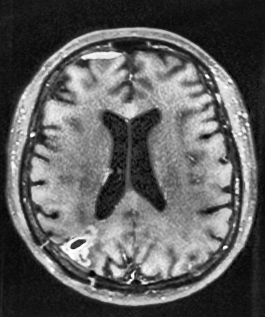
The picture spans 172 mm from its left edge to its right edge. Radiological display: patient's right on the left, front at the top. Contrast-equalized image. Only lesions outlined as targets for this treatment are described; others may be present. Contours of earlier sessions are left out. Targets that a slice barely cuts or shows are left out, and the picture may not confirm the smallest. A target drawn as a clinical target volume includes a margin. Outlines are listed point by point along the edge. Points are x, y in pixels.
Planning MRI of the brain, T1, axial image. A metastasis in the right frontal lobe measures 23 x 6 mm; position: outline 93,52 121,52 121,55 117,55 115,57 98,57 96,59 86,59 86,55.